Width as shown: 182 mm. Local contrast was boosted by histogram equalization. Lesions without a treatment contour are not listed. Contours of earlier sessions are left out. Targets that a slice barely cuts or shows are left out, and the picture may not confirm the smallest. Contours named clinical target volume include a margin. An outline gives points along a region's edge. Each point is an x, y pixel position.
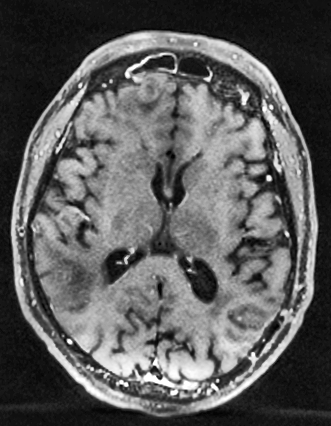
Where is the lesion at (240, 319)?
A metastasis of 3 mm lies in the left parieto-occipital region.
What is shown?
Planning MRI of the brain, T1, axial image.